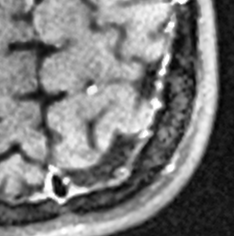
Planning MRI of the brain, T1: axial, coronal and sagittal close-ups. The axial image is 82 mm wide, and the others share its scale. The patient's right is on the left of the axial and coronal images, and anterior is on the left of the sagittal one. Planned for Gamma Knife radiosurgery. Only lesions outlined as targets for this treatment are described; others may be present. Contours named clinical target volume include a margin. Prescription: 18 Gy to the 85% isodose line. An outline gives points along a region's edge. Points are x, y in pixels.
Axial: 5 mm across and 5 mm from front to back, outline 92,83 100,88 96,96 91,96 87,92 87,87.
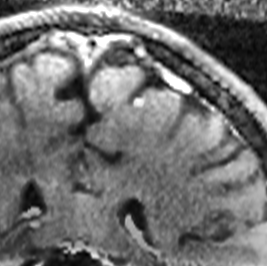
Coronal: 4 mm wide and 2 mm high, outline 136,100 144,100 146,102 146,106 140,107 138,105 135,105 134,102.
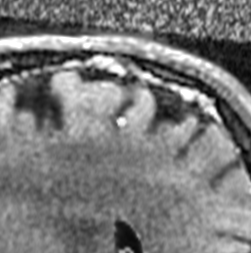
Sagittal: 4 mm from front to back and 2 mm high, outline 116,119 126,119 128,126 116,124.
The metastasis in the left frontal lobe measures 5 mm from side to side, 5 mm from front to back and 2 mm in height, with a volume of 0.02 mL.